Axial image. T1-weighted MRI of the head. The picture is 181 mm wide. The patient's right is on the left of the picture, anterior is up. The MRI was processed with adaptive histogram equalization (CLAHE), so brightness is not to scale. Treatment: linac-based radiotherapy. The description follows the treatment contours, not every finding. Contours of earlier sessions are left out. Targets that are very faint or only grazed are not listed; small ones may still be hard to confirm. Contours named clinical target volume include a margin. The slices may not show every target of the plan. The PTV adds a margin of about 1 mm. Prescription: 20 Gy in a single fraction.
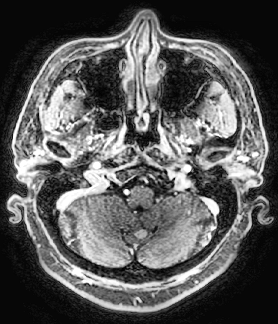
A metastasis in the left cerebellar hemisphere measures 9 x 6 mm.
Findings: One target was outlined. Target: a metastasis in the left cerebellar hemisphere, 8 x 6 x 8 mm (transverse, anteroposterior, craniocaudal), 0.15 mL.